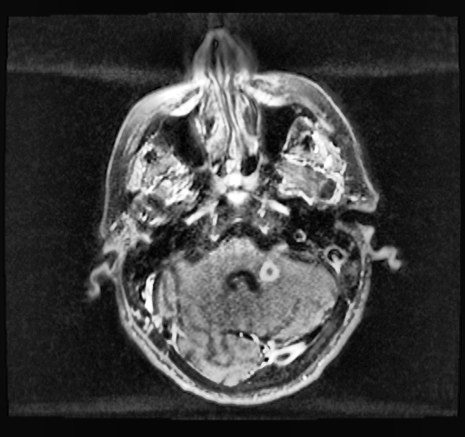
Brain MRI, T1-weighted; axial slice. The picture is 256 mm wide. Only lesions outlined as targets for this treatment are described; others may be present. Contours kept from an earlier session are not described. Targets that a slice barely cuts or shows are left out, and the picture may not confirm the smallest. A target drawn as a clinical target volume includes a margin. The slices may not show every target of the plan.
There is a metastasis in the left cerebellar hemisphere, 12 mm.
One target was outlined. Target: a metastasis in the left cerebellar hemisphere, 10 x 12 x 13 mm (transverse, anteroposterior, craniocaudal), 0.67 mL. It lies 2 mm from the brainstem.